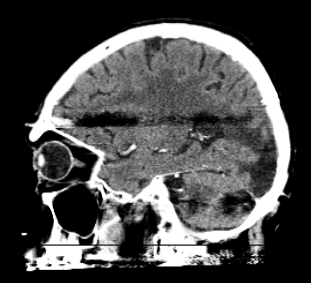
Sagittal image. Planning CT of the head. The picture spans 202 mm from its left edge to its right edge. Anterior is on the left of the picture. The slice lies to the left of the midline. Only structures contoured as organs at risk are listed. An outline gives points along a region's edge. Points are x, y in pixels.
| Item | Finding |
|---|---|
| Left lens | outline 38,158 50,158 48,164 48,167 50,171 40,171 37,168 |